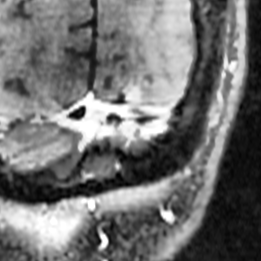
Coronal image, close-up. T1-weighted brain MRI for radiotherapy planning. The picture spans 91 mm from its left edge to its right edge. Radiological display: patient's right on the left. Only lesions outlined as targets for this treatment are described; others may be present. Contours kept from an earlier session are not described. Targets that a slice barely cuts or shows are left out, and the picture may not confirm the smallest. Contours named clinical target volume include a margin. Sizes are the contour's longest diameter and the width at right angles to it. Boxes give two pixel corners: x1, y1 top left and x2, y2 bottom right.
A metastasis on the left measures 8 mm; position: box x1=123 y1=82 x2=143 y2=102.